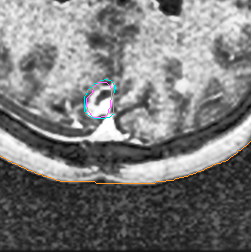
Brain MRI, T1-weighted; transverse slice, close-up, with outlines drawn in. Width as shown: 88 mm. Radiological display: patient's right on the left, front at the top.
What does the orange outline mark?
The external contour of the head.
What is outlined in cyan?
The prescription isodose surface of an earlier Gamma Knife session (18 Gy, 47% line).
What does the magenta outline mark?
The contour of a metastasis in the right parieto-occipital region, treated in an earlier session.